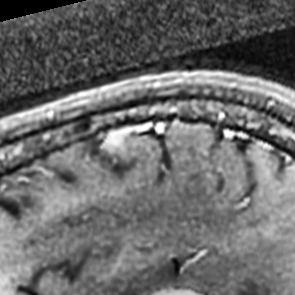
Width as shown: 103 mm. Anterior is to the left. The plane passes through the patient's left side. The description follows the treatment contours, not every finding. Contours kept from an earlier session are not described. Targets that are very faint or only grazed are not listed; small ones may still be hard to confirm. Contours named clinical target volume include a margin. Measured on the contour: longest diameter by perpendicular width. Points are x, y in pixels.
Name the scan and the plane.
Sagittal image, close-up. Brain MRI, T1-weighted.
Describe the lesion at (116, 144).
There is a metastasis in the left frontal lobe, 13 x 8 mm.